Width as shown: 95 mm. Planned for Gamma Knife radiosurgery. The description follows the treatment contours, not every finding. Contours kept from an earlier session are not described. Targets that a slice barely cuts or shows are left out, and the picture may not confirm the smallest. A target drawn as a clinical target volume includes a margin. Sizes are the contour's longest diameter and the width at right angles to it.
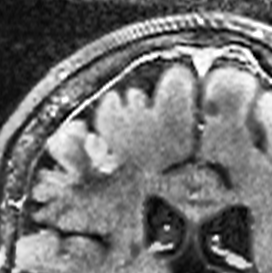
{"study": "Coronal image, close-up. Planning MRI of the brain, T1", "target": "metastasis in the right precentral gyrus, 14 x 8 mm"}